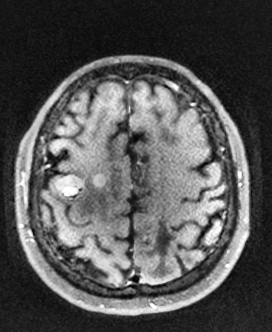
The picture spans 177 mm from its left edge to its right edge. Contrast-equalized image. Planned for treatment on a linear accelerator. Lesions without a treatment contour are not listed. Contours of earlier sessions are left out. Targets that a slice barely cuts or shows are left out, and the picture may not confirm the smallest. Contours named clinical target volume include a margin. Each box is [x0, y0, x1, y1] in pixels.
- T1-weighted MRI of the head, transverse image.
- There is a metastasis in the right frontal lobe, 20 x 14 mm, at box [55, 176, 85, 197].
- A metastasis in the right frontal lobe, 9 mm: box [93, 174, 107, 188].